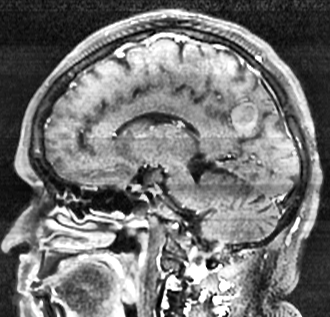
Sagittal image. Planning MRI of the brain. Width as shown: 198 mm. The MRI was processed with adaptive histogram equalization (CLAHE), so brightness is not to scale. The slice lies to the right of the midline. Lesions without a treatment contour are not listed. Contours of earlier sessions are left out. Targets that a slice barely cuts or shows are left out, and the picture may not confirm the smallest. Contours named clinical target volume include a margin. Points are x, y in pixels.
There is a metastasis on the right, 19 x 17 mm, at (244, 118).